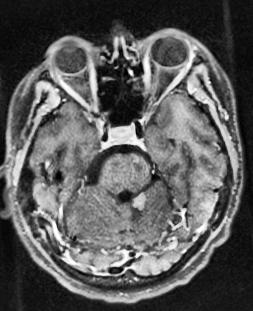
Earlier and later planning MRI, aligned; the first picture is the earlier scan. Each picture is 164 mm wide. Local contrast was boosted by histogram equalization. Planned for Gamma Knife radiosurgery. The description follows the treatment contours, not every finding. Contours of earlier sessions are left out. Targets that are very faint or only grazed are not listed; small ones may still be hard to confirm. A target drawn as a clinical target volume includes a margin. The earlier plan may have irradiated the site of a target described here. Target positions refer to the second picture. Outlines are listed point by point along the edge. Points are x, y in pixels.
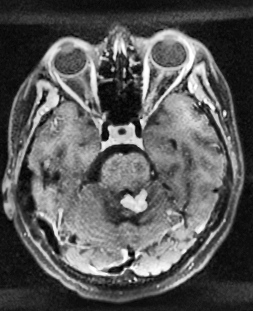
- The site in the left cerebellar hemisphere was outlined in both sessions: 0.62 mL earlier, 1.5 mL on the later scan, where it measures 18 x 15 mm, position outline 142,190 146,191 147,195 147,208 142,212 135,212 129,208 125,208 121,204 121,200 125,197 125,194 129,193 131,195 136,195 139,194.
- New target on the later scan: a metastasis on the left, 4 mm, position outline 168,210 172,210 171,215 167,214. The earlier plan had no target at this site.